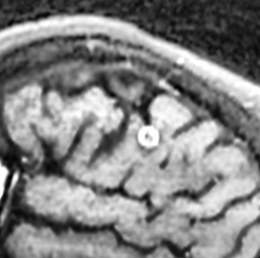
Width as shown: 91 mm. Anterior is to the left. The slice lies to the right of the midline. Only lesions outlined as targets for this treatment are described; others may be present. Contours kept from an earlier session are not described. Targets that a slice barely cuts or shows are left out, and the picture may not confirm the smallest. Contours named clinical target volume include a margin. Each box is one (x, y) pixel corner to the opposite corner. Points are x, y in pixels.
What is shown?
T1-weighted brain MRI for radiotherapy planning, sagittal image, close-up.
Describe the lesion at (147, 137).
There is a metastasis in the right parietal lobe, 9 mm.